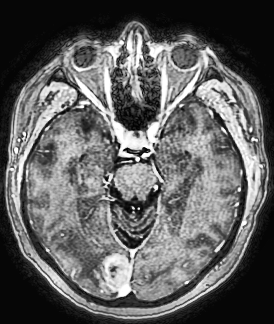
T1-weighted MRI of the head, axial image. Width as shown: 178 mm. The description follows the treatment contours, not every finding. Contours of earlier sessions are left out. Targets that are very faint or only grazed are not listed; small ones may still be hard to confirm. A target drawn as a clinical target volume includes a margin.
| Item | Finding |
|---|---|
| Target | metastasis in the right parieto-occipital region, 28 x 24 mm |